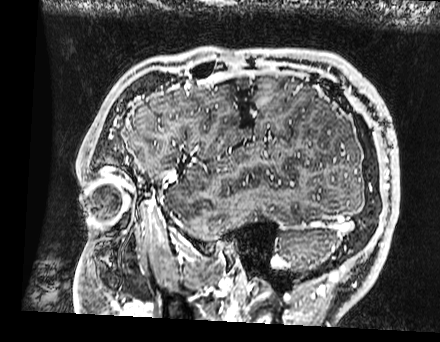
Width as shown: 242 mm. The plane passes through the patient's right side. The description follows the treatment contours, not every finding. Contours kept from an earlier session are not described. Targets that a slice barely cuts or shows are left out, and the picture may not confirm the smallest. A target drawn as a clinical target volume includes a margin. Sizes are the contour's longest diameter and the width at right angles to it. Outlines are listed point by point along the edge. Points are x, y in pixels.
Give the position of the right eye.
outline (95, 177) (115, 177) (124, 188) (127, 208) (116, 218) (118, 224) (95, 224) (99, 218) (84, 212) (83, 188)
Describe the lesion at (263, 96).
There is a tumor in the right frontoparietal region, 18 x 14 mm.
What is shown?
Planning MRI of the brain, T1, sagittal image.